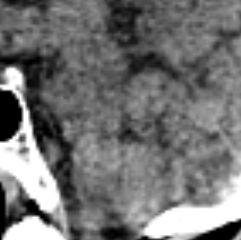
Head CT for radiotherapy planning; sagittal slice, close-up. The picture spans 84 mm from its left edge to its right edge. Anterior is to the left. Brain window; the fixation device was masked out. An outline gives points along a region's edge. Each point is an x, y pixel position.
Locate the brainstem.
outline 88,42 120,45 125,68 118,84 121,172 103,213 80,203 77,168 60,144 49,95 60,66 54,50